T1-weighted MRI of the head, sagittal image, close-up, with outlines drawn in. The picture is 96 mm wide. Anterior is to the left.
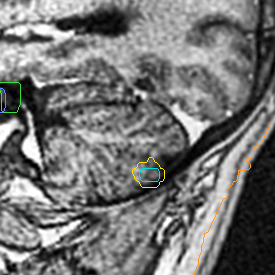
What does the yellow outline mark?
The combined planning target volume of several targets.
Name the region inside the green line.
The planning target volume (PTV).
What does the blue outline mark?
The left cochlea.
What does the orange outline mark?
The external contour of the head.
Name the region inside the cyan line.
The gross tumor volume (GTV) of a metastasis in the left cerebellar hemisphere.